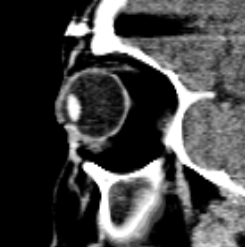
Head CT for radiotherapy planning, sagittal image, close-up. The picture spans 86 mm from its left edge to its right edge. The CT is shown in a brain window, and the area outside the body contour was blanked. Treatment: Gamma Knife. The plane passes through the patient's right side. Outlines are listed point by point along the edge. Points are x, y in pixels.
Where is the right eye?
outline (85, 59) (118, 69) (134, 92) (127, 127) (99, 145) (65, 138) (47, 109) (57, 76)
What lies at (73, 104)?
The right lens.
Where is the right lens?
outline (71, 94) (80, 96) (80, 115) (78, 117) (69, 117) (67, 112) (67, 101)